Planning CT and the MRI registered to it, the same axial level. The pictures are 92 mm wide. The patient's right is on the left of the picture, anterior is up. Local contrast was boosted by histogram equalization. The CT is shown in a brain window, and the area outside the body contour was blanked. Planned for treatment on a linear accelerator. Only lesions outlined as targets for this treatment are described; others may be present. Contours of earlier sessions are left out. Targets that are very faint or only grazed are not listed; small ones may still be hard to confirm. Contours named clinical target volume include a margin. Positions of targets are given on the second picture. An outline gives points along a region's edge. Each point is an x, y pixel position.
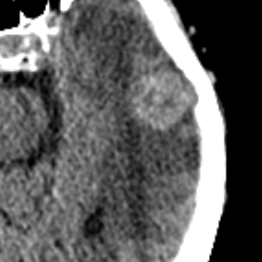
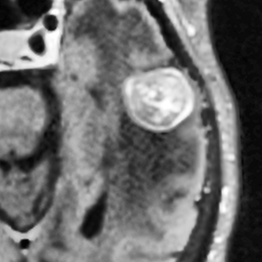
There is a metastasis in the left temporal lobe, 26 x 23 mm, at outline (164, 67) (189, 77) (196, 110) (171, 131) (149, 131) (131, 119) (124, 81).